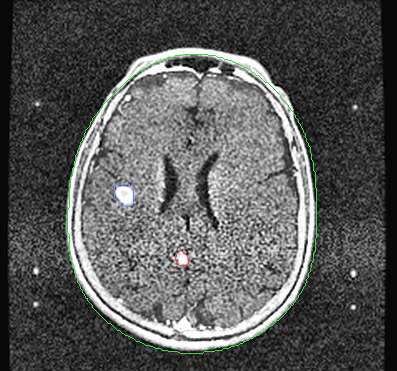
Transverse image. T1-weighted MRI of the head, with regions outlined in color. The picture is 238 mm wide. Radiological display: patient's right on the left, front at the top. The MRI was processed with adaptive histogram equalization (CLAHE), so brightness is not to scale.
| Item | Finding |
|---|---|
| Blue | the gross tumor volume (GTV) of a metastasis on the right |
| Red | the gross tumor volume (GTV) of a metastasis |
| Green | the external contour of the head |